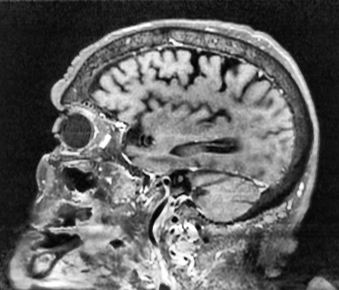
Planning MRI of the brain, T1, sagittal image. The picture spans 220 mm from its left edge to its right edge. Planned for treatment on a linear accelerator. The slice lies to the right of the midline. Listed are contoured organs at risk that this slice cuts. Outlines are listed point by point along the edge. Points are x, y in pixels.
Right lens: outline (61, 122) (65, 122) (67, 127) (67, 133) (63, 138) (59, 129). The right eye is at outline (66, 113) (78, 113) (89, 122) (89, 141) (80, 150) (63, 150) (54, 141) (54, 123).